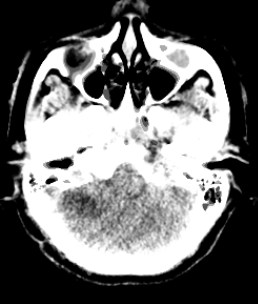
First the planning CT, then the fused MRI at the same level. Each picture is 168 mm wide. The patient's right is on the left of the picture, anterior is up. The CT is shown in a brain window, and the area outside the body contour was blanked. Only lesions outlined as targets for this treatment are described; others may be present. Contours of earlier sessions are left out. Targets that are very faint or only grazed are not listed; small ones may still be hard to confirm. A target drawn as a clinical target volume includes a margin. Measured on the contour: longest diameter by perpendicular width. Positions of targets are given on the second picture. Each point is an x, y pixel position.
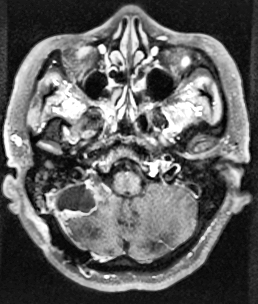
A clinical target volume around a surgical cavity in the right cerebellar hemisphere measures 41 x 38 mm; position: (80, 199).